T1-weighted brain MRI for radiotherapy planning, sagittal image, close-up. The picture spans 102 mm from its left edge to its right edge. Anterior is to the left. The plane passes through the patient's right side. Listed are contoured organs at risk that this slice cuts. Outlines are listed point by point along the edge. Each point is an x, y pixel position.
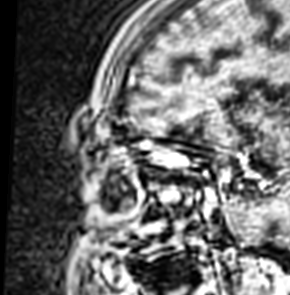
Findings: Position of the right optic nerve: outline 163,190 180,190 184,196 191,197 184,205 162,205 156,197. The right eye is at outline 109,159 134,162 147,180 144,195 130,211 107,211 93,200 93,172.